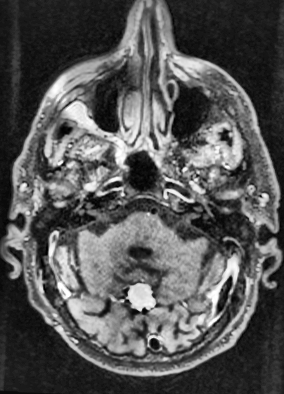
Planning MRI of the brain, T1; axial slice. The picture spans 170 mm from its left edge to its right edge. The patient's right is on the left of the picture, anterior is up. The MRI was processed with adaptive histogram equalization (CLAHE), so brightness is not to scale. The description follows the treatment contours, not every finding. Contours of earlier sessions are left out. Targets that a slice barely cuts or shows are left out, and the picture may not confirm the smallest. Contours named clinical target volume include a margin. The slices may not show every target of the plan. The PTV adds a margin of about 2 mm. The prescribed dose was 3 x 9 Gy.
A metastasis of 22 x 20 mm lies in the cerebellum.
The plan has a single target. Target: a metastasis in the cerebellum, 21 x 21 x 28 mm (transverse, anteroposterior, craniocaudal), 4.0 mL.